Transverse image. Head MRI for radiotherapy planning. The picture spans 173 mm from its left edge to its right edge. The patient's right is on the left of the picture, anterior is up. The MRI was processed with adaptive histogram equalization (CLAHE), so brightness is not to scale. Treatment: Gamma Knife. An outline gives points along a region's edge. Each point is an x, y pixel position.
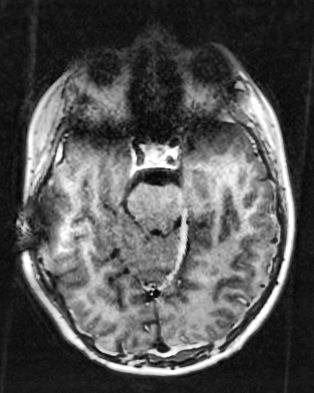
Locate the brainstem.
outline 139,183 180,188 182,210 172,234 159,230 145,233 131,216 129,195